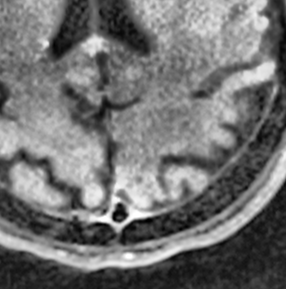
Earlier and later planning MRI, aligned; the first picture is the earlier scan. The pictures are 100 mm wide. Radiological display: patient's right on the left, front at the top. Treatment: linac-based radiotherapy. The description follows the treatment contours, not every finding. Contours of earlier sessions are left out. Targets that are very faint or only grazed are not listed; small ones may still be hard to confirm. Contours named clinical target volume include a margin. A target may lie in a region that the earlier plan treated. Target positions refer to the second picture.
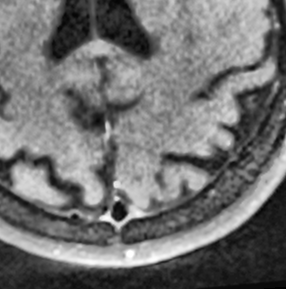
- On the later scan a metastasis in the left paracentral lobule was outlined as a target, 3 mm; it was not a target in the earlier plan.